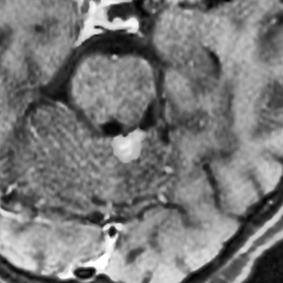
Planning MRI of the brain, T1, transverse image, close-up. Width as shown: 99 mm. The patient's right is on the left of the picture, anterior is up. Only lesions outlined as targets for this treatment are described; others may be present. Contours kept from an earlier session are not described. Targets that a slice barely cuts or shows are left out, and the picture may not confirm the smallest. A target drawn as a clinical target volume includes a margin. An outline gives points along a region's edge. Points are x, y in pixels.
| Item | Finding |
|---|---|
| Target | metastasis in the left cerebellar hemisphere, 12 x 9 mm, outline 130,132 144,132 146,148 138,157 124,159 116,153 116,142 |